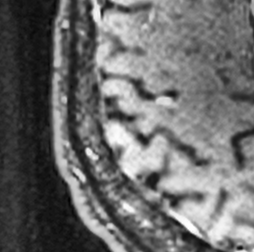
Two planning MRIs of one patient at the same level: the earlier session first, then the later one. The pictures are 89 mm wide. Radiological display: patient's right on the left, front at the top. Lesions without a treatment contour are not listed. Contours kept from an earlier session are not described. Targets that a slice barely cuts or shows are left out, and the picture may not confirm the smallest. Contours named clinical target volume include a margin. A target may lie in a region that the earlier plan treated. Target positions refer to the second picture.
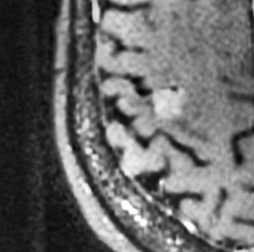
- On the later scan the metastasis in the right precentral gyrus was outlined again, 14 x 13 mm. Its outlined volume was 0.06 mL in the earlier plan and is 0.71 mL now.